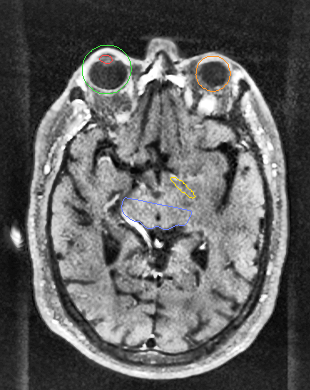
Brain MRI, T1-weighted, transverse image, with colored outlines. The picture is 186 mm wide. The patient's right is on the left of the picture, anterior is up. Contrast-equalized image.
- Red: the right lens.
- Green: the right eye.
- Yellow: the left optic tract.
- Blue: the brainstem.
- Orange: the left eye.